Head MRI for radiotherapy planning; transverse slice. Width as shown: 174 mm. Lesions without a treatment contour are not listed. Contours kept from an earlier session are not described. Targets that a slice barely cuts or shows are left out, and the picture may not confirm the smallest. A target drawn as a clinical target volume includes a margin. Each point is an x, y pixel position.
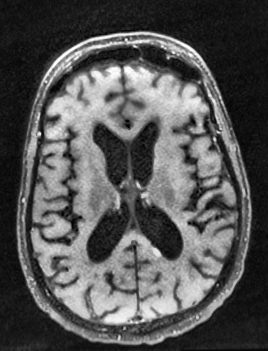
A tumor in the left parietal lobe measures 7 x 5 mm; position: (157, 250).